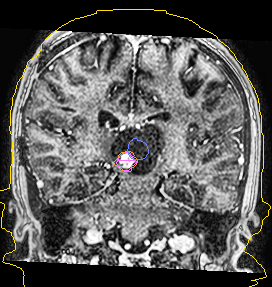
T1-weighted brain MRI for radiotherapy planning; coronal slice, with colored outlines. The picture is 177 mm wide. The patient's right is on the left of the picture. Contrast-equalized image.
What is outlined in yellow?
The external contour of the head.
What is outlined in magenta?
The gross tumor volume (GTV) of a tumor on the right.
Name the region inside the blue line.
The contour of a tumor in or next to the ventricles, which the earlier plan also has.
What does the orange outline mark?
The solid part of the tumor, outlined for re-treatment.